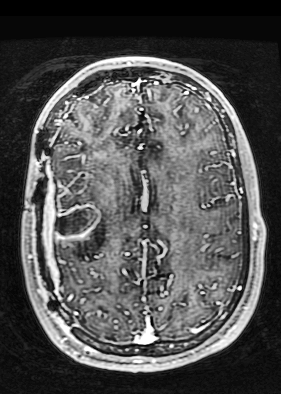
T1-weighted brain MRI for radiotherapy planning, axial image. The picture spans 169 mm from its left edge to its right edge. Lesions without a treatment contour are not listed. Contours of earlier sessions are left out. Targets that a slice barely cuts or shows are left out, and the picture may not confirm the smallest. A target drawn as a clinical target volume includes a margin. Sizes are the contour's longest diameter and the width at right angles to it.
There is a tumor in the right frontoparietal region, 42 x 38 mm.